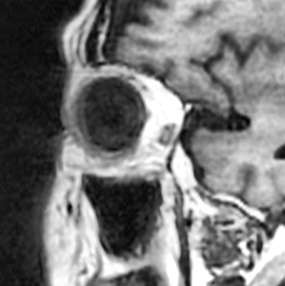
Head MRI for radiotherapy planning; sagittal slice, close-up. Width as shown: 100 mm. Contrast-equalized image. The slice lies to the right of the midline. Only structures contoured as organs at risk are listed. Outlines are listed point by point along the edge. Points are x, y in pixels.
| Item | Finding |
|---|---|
| Right eye | outline 96,78 123,78 145,97 145,133 123,152 89,149 72,125 77,91 |
| Right lens | outline 81,99 93,100 91,112 95,125 81,125 78,122 76,108 |